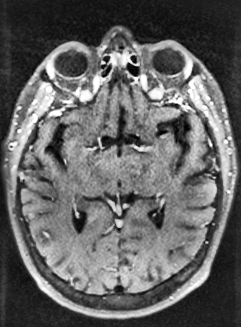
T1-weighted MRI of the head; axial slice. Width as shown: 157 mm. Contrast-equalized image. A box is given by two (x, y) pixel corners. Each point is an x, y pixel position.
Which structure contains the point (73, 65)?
The right eye.
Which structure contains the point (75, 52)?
The right lens.
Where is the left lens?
box (166, 48)-(172, 53)
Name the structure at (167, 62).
The left eye.
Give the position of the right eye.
box (54, 47)-(91, 84)